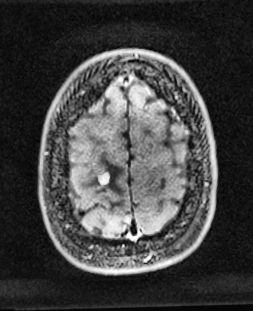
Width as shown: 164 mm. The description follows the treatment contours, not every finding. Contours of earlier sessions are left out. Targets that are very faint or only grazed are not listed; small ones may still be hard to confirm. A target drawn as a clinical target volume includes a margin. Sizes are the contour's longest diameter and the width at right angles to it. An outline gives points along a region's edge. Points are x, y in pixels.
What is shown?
Axial image. T1-weighted brain MRI for radiotherapy planning.
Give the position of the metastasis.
A metastasis in the right frontal lobe, 8 x 7 mm: outline 105,173 109,174 109,182 102,185 99,182 99,177.